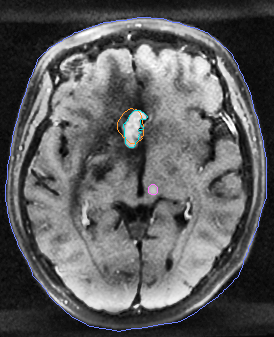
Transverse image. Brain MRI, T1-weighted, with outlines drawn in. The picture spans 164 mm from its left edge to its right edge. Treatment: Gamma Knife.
{"magenta": "the gross tumor volume (GTV) of a metastasis on the left", "orange": "the contour of a metastasis in the corpus callosum, treated in an earlier session", "cyan": "the gross tumor volume (GTV) of a metastasis in or next to the ventricles", "blue": "the external contour of the head"}